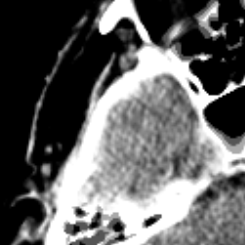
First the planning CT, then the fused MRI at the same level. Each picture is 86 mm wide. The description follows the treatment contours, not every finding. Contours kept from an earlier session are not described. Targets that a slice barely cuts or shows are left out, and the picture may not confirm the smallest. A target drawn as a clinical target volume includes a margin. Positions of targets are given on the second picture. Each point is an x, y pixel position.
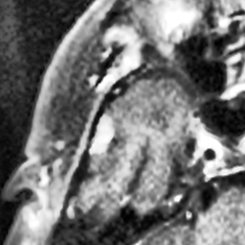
{"target": "metastasis in the right temporal lobe, 14 x 7 mm, (104, 127)"}